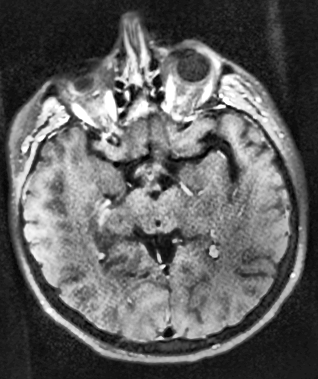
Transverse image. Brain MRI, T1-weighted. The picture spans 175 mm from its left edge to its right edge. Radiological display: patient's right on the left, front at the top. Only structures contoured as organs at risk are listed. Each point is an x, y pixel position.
Left optic tract: (162, 168). Left eye: (192, 64). Position of the right eye: (84, 79). The left optic nerve is at (180, 107). Position of the right optic nerve: (111, 125). The brainstem is at (174, 206).